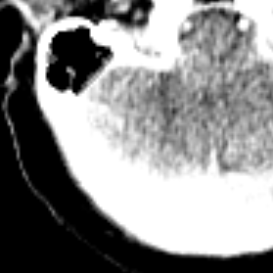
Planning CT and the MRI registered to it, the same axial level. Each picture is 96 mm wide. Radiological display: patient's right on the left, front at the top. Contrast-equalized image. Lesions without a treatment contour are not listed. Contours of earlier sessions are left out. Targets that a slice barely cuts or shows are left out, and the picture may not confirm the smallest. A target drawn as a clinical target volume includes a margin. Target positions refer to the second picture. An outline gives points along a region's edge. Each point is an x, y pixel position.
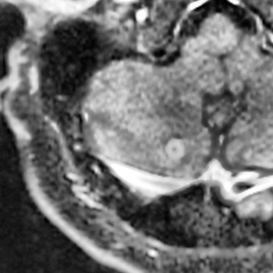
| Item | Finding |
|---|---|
| Target | metastasis in the right cerebellar hemisphere, 8 x 7 mm, outline 170,140 184,141 186,152 179,161 172,160 166,150 |